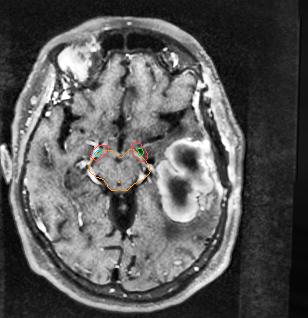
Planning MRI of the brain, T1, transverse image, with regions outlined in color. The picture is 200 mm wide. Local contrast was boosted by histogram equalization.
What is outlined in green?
The left optic tract.
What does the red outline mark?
The planning risk volume of the optic apparatus, which adds a margin to it.
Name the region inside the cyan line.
The right optic tract.
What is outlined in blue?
The optic apparatus.
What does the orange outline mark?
The brainstem.